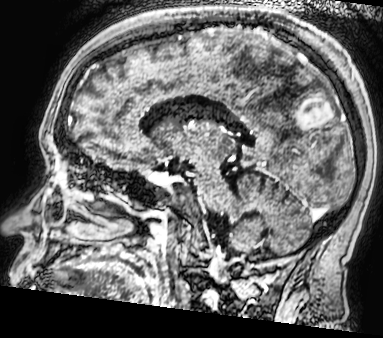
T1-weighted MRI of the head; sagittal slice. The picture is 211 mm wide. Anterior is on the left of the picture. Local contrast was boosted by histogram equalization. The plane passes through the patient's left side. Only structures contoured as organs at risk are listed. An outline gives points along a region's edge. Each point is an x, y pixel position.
{"brainstem": "outline 192,148 227,156 222,174 230,185 235,205 236,216 232,223 225,223 222,212 206,203 196,190 191,174 197,170 197,167 186,154"}